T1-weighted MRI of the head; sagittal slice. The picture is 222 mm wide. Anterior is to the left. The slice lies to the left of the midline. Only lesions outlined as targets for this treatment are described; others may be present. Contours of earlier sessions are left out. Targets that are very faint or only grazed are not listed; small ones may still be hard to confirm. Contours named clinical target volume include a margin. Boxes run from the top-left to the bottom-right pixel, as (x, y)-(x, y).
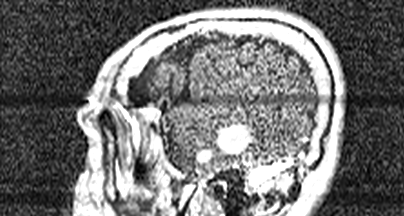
A metastasis on the left, 11 x 8 mm: box (194, 149)-(214, 163). There is a metastasis on the left, 23 x 18 mm, at box (214, 124)-(256, 155).